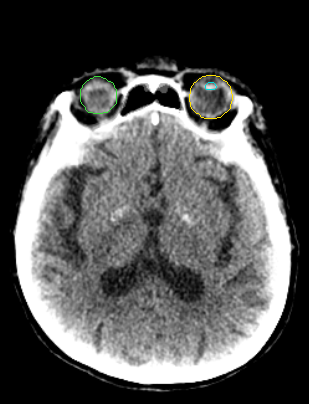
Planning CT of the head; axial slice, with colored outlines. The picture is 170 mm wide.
- Yellow: the left eye.
- Cyan: the left lens.
- Green: the right eye.